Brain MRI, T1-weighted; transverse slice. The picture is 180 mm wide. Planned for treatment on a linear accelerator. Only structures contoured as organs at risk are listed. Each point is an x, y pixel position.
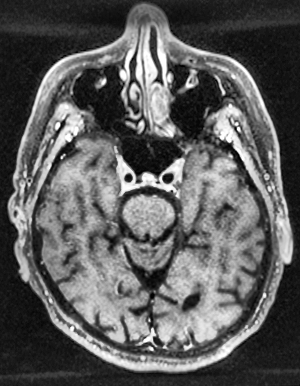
Brainstem: (147, 213).